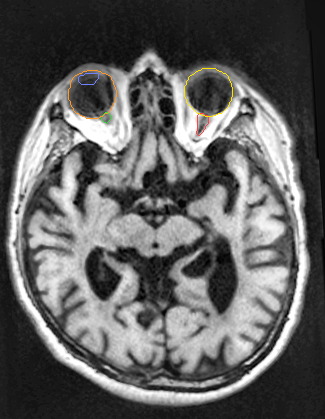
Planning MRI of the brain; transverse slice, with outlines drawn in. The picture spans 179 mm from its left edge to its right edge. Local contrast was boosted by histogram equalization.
{"green": "the right optic nerve", "orange": "the right eye", "blue": "the right lens", "red": "the left optic nerve", "yellow": "the left eye"}